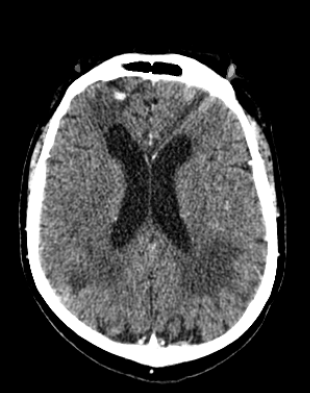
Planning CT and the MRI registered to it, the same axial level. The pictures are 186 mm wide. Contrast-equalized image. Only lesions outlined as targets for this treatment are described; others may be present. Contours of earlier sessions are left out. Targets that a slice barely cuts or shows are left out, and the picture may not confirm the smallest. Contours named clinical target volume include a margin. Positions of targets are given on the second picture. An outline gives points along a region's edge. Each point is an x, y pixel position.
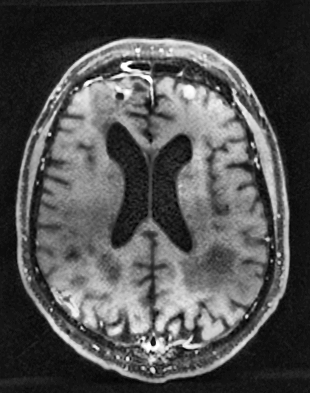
- A metastasis in the left frontal lobe, 9 mm: outline (188, 85) (194, 89) (196, 93) (196, 97) (194, 99) (187, 99) (183, 97) (182, 91).